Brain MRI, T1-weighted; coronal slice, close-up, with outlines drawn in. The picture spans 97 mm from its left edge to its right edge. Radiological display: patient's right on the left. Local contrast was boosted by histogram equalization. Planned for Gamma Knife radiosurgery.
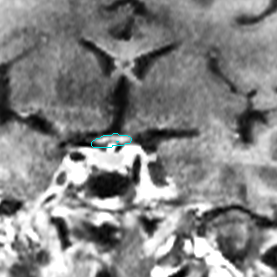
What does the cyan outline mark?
The optic chiasm.